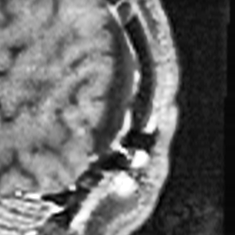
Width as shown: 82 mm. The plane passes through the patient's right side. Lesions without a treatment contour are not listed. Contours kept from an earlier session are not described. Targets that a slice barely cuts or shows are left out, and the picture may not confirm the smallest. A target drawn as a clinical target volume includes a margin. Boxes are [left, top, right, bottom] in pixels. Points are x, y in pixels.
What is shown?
T1-weighted MRI of the head; sagittal slice, close-up.
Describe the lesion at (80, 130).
There is a metastasis in the right temporo-occipital region, 4 mm.